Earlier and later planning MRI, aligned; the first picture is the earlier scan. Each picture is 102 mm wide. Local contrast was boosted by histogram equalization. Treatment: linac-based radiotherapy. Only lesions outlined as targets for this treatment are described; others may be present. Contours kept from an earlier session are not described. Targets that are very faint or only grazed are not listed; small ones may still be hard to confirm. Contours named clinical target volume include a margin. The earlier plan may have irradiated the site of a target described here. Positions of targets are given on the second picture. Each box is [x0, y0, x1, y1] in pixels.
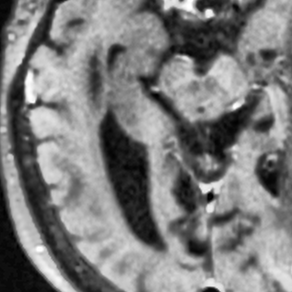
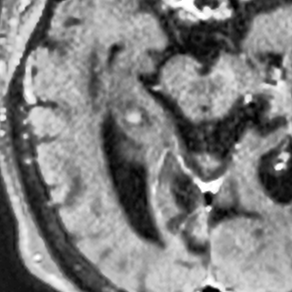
On the later scan a metastasis in the right hippocampus was outlined as a new target, 8 mm, position box [121, 103, 142, 126]; the earlier plan had no target here.